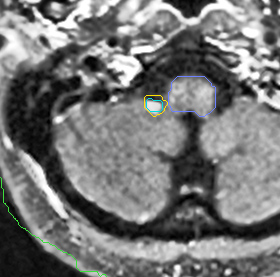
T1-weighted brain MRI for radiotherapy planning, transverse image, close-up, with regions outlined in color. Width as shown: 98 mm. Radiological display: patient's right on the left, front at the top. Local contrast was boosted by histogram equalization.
{"cyan": "the gross tumor volume (GTV) of a metastasis in the right cerebellopontine region", "yellow": "the planning target volume (PTV)", "blue": "the brainstem", "green": "the external contour of the head"}